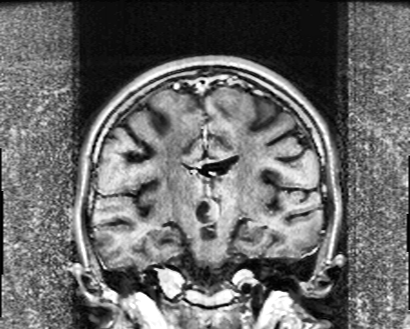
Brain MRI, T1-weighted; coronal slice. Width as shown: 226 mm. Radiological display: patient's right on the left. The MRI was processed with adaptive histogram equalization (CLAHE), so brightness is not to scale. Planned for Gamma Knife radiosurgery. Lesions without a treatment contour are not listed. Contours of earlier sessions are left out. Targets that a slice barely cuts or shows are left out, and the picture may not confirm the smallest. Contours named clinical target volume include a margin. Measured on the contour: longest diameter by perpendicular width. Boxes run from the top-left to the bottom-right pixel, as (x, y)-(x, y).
Findings: A tumor, 19 x 18 mm: box (190, 196)-(220, 226).
Impression: Tumor.